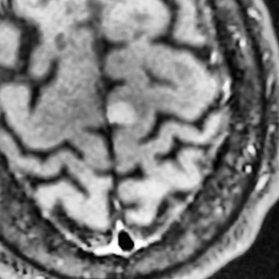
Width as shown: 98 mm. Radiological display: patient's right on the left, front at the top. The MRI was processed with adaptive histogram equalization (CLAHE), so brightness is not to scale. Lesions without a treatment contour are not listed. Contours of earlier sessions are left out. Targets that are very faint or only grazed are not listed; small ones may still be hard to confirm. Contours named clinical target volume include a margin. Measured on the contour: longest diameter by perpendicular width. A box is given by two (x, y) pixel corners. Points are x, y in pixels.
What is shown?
Planning MRI of the brain, T1; axial slice, close-up.
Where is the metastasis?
There is a metastasis in the left frontoparietal region, 12 x 9 mm, at box (108, 103)-(138, 125).